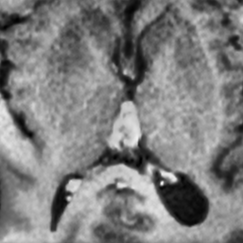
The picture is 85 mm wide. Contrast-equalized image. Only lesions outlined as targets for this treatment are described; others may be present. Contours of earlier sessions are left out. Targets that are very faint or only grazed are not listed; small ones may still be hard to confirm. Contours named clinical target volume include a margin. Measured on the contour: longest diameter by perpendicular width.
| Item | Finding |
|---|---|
| Study | Planning MRI of the brain, transverse image, close-up |
| Target | tumor in or next to the ventricles, 19 x 11 mm |